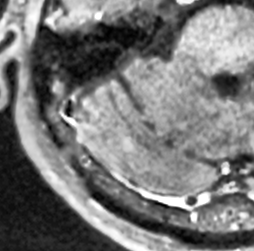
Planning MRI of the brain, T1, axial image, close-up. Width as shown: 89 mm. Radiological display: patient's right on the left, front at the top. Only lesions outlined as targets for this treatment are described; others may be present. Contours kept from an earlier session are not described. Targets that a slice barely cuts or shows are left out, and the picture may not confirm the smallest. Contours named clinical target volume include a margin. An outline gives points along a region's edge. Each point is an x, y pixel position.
{"target": "metastasis in the right cerebellar hemisphere, 8 x 7 mm, outline 126,132 140,140 140,150 137,153 127,153 122,150 122,135"}